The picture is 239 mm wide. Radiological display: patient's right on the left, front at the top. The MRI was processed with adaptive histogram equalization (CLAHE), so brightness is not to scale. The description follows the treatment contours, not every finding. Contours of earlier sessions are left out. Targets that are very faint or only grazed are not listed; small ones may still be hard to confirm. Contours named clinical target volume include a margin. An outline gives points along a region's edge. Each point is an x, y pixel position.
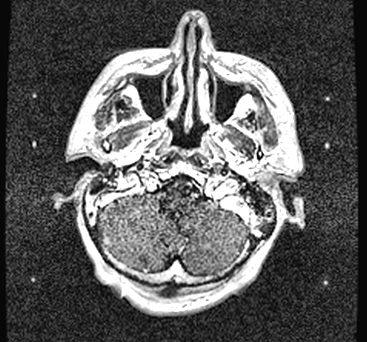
Axial image. Planning MRI of the brain, T1. A metastasis on the right measures 6 mm; position: outline 104,237 109,237 111,239 111,244 104,244 103,241.